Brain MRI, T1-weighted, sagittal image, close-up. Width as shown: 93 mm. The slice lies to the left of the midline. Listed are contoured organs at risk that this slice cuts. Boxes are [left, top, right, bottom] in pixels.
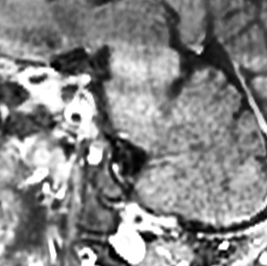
Findings: Left optic tract: box [89, 49, 101, 57]. Position of the brainstem: box [105, 44, 183, 145].